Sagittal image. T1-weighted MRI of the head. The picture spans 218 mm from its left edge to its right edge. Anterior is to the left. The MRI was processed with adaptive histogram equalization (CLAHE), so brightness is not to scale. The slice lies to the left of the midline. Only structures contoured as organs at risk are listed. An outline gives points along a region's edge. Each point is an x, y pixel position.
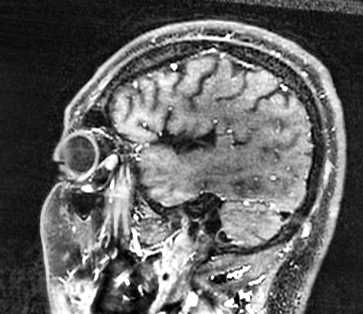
Left eye: outline (73, 135) (89, 135) (99, 145) (99, 158) (87, 170) (74, 170) (63, 157) (65, 141).